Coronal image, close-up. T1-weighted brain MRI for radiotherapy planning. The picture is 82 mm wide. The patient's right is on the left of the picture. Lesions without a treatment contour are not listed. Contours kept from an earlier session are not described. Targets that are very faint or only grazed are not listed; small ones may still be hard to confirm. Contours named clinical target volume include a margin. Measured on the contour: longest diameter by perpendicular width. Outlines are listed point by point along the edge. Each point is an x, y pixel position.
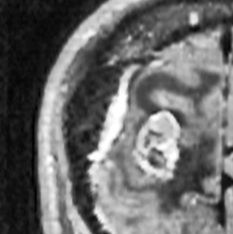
A metastasis in the right parieto-occipital region measures 23 x 15 mm; position: outline (161, 110) (179, 124) (178, 158) (166, 178) (150, 176) (138, 160) (138, 130).